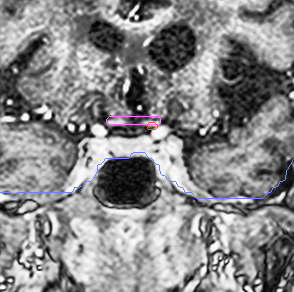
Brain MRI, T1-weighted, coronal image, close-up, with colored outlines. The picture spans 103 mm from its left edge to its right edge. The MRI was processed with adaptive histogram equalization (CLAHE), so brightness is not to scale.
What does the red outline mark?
The left optic nerve.
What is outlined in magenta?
The optic chiasm.
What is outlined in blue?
The brain.